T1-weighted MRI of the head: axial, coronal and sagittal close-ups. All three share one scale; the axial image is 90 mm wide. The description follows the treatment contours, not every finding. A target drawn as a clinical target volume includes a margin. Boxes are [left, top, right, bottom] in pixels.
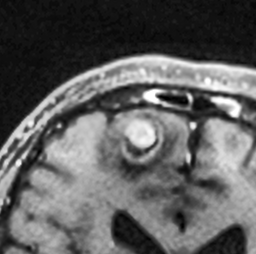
Axial: 12 mm across and 10 mm from front to back, box [126, 119, 161, 148].
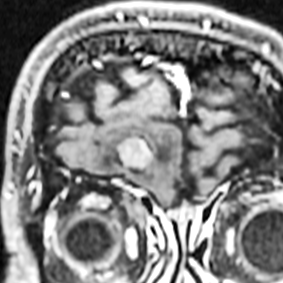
Coronal: 13 mm wide and 10 mm high.
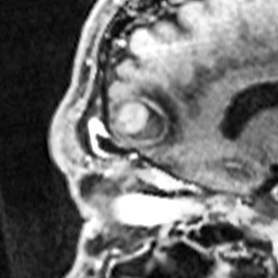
Sagittal: 10 mm from front to back and 10 mm high, box [120, 99, 148, 128].
Findings: The metastasis in the right frontal lobe measures 13 mm from side to side, 11 mm from front to back and 10 mm in height, with a volume of 0.67 mL.